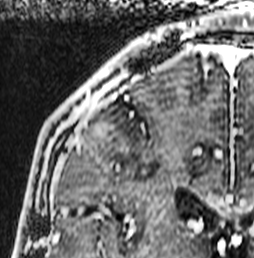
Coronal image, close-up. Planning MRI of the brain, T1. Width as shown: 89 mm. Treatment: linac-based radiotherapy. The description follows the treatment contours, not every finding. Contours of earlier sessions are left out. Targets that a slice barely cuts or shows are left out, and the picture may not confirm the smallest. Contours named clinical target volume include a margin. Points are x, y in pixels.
{"target": "tumor in the right frontoparietal region, 18 mm, (107, 143)"}